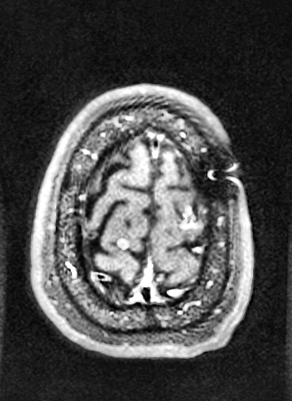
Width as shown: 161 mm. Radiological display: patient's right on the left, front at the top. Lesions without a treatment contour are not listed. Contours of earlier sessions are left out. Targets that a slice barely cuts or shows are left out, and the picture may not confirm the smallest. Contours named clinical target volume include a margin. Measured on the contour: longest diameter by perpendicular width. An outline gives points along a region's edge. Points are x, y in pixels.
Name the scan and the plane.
Planning MRI of the brain, T1; transverse slice.
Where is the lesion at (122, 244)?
A metastasis of 7 mm lies in the right superior frontal lobe.